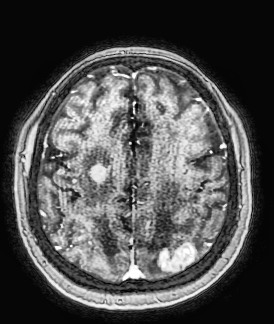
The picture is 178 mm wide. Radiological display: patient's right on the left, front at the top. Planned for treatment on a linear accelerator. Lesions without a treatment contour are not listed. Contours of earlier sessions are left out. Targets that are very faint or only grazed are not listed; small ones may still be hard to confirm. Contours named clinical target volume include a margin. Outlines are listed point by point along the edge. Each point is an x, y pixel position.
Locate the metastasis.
There is a metastasis in the right frontal lobe, 12 mm, at outline 97,165 101,165 108,169 108,177 103,182 96,182 90,175 91,169.
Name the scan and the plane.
Transverse image. T1-weighted brain MRI for radiotherapy planning.